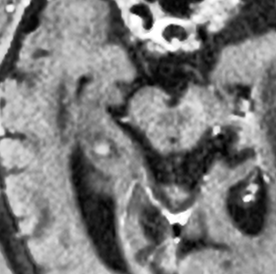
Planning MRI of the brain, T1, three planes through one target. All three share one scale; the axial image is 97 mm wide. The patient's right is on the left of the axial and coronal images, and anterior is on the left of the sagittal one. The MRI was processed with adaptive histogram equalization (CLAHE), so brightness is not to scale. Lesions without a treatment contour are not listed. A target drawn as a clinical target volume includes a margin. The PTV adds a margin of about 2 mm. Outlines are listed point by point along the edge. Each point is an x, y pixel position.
Axial: 7 mm across and 8 mm from front to back, outline (97, 135) (107, 137) (110, 144) (110, 153) (105, 158) (98, 158) (90, 151) (90, 142).
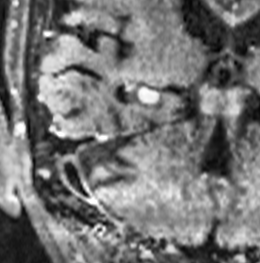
Coronal: 7 mm wide and 6 mm high.
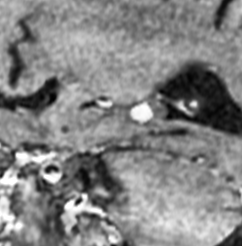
Sagittal: 8 mm from front to back and 6 mm high, outline (131, 112) (150, 112) (151, 122) (146, 129) (131, 129) (128, 120).
Target: a metastasis in the right hippocampus, 7 x 8 x 6 mm (transverse, anteroposterior, craniocaudal), 0.21 mL. The brainstem is 6 mm away.